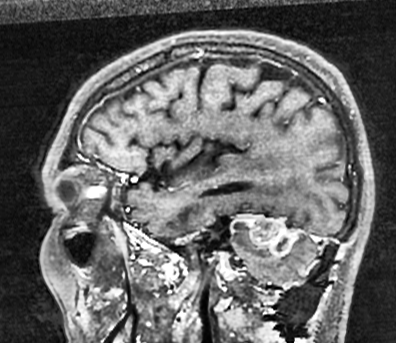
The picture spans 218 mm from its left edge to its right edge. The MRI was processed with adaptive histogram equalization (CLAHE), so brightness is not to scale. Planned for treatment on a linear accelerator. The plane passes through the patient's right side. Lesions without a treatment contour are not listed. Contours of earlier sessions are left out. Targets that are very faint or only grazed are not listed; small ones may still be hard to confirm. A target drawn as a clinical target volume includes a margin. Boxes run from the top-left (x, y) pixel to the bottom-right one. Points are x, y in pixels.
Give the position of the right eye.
box (51, 178) to (78, 205)
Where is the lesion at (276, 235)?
In the right posterior fossa, a clinical target volume of 35 x 23 mm.
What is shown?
Planning MRI of the brain, T1, sagittal image.